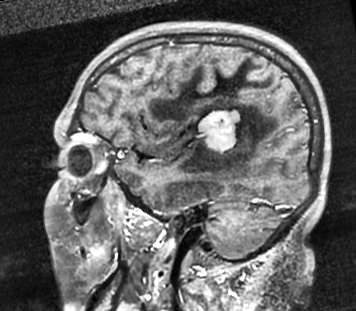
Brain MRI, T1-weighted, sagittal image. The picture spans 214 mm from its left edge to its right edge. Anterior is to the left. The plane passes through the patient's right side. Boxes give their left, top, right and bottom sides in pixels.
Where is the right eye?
box left=59, top=141, right=98, bottom=180